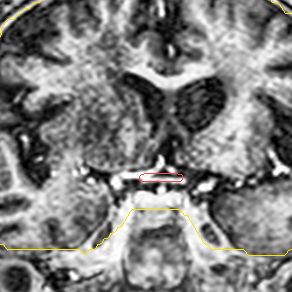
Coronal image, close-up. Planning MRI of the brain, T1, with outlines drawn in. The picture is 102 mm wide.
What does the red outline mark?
The optic chiasm.
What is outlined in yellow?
The brain.